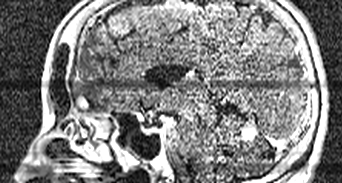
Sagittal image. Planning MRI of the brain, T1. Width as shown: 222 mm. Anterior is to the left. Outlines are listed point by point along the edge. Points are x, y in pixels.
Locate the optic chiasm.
outline 152,110 161,110 161,112 156,113 155,115 151,115